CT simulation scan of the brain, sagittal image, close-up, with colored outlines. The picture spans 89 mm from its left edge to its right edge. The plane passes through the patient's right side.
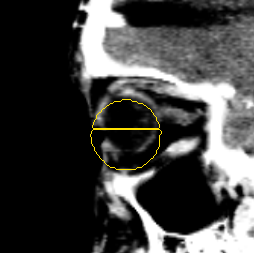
- Yellow: the right eye.